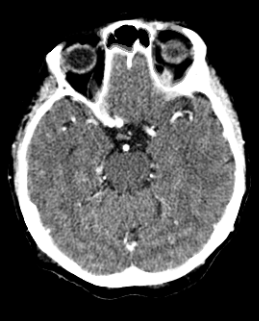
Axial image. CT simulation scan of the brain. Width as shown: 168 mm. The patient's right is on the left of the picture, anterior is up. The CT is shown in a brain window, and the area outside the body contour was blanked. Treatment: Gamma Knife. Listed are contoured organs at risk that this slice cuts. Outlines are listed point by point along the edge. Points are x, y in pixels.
- The brainstem is at outline (133, 151) (145, 156) (151, 170) (144, 189) (136, 193) (126, 189) (120, 193) (104, 179) (104, 168) (114, 155).
- The right eye is at outline (79, 41) (90, 45) (98, 57) (94, 69) (85, 75) (72, 72) (64, 63) (68, 48).